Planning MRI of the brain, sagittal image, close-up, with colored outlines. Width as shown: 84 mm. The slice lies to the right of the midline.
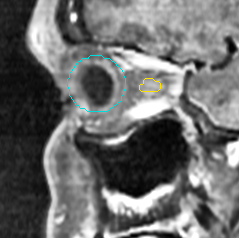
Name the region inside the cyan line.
The right eye.
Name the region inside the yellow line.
The right optic nerve.